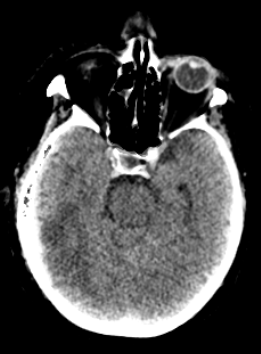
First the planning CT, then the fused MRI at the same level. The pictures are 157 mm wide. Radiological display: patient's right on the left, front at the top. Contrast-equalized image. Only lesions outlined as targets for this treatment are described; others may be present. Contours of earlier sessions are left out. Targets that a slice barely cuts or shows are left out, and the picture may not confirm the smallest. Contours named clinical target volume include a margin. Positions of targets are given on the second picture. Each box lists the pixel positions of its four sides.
The brainstem is at box left=109, top=183, right=154, bottom=226.
Position of the left eye: box left=175, top=59, right=212, bottom=91.
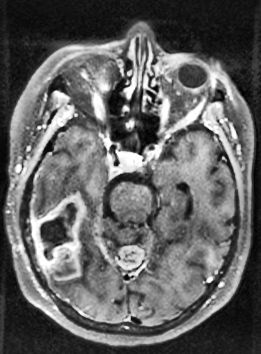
- A metastasis in the cerebellar vermis measures 19 x 15 mm; position: box left=115, top=246, right=145, bottom=271.